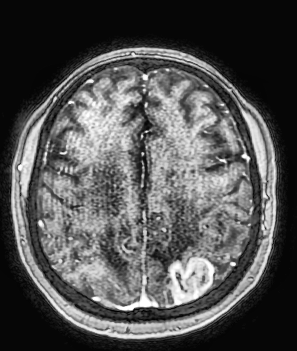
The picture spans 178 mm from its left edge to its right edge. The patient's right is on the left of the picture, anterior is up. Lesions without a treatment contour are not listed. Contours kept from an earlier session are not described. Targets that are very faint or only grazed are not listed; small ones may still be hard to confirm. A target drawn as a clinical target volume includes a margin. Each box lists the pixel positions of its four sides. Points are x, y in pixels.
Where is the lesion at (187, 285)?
A metastasis in the left parietal lobe measures 33 x 27 mm.
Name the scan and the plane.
T1-weighted MRI of the head; transverse slice.